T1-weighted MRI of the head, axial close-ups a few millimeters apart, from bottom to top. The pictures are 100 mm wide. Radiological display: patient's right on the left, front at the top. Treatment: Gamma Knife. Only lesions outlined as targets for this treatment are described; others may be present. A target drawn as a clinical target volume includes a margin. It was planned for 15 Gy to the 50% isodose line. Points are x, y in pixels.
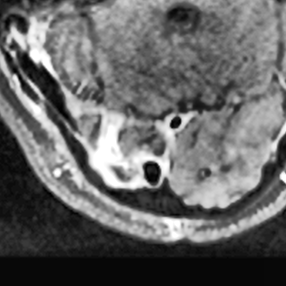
Axial: 17 mm across and 28 mm from front to back, (111, 151).
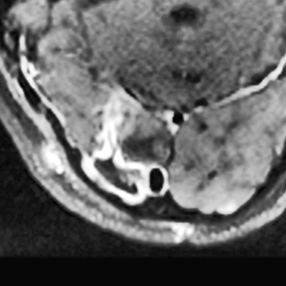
Axial: 23 mm across and 39 mm from front to back, (111, 150).
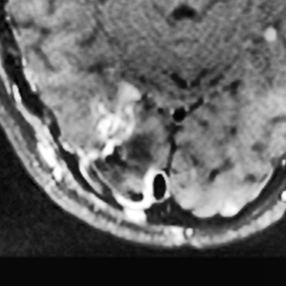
Axial: 25 mm across and 42 mm from front to back, (108, 158).
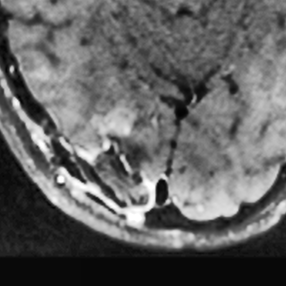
Axial: 24 mm across and 35 mm from front to back, (107, 143).
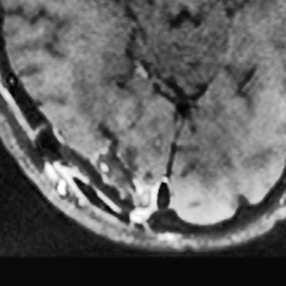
Axial: 13 mm across and 20 mm from front to back, (107, 155).
Findings: Target: a resection cavity on the right, 26 x 42 x 17 mm (transverse, anteroposterior, craniocaudal), 7.8 mL.